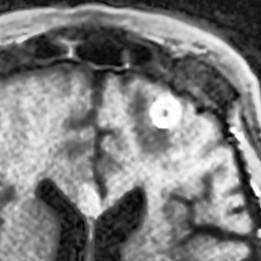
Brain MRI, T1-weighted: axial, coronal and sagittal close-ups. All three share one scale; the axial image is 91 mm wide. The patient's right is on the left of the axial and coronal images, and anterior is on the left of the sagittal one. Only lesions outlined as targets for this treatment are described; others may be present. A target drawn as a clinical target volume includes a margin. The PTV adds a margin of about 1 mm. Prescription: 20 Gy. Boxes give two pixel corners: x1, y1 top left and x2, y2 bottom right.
Axial: 11 mm across and 11 mm from front to back.
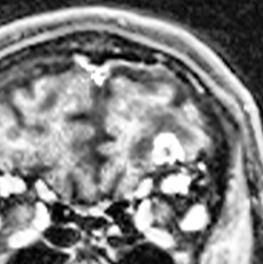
Coronal: 12 mm wide and 12 mm high.
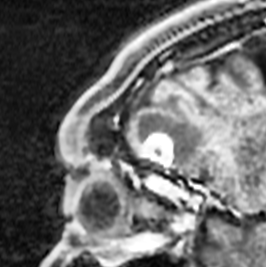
Sagittal: 11 mm from front to back and 12 mm high, box x1=138 y1=133 x2=170 y2=168.
Findings: Target: a metastasis in the left frontal lobe, 12 x 11 x 12 mm (transverse, anteroposterior, craniocaudal), 0.65 mL.